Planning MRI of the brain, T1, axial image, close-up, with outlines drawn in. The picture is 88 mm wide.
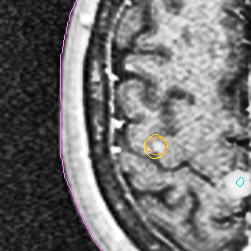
- Yellow: the prescription isodose surface of an earlier Gamma Knife session (18 Gy, 85% line).
- Orange: the contour of a metastasis in the right frontal lobe, treated in an earlier session.
- Cyan: the contour of a metastasis in the right frontoparietal region, which the earlier plan also has.
- Magenta: the external contour of the head.